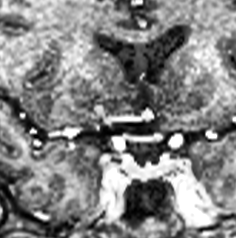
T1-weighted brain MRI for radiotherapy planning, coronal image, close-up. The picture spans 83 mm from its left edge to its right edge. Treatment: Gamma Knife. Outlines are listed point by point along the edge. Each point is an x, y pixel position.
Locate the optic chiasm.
outline 126,133 135,133 137,136 164,133 164,139 162,142 146,142 144,139 140,139 138,142 130,142 127,145 119,138